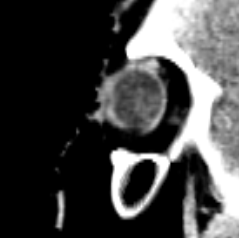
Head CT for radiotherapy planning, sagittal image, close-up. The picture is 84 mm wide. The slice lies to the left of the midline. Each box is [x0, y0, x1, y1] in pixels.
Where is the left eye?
box [97, 68, 165, 136]